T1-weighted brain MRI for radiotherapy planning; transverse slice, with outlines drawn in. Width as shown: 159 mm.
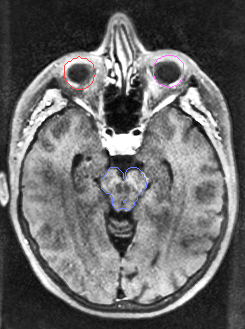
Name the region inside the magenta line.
The left eye.
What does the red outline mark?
The right eye.
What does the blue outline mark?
The brainstem.